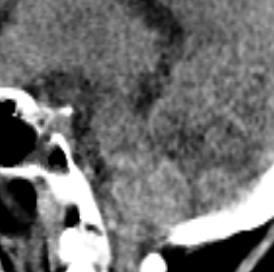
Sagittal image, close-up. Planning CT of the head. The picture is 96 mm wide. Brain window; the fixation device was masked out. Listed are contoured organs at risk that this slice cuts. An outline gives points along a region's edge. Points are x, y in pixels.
Findings: The brainstem is at outline (86, 76) (140, 77) (133, 107) (150, 134) (152, 150) (148, 155) (154, 174) (140, 242) (121, 242) (113, 202) (116, 174) (95, 155) (95, 141) (87, 135) (93, 126) (89, 115) (97, 100).